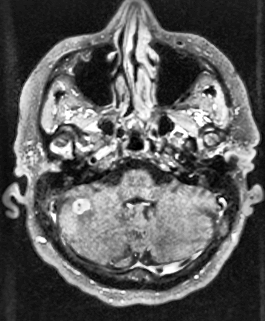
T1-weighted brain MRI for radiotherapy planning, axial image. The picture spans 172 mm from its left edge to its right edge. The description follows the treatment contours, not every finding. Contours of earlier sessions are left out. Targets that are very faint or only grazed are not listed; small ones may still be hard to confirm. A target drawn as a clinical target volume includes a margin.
- A metastasis in the right cerebellar hemisphere measures 13 x 10 mm.